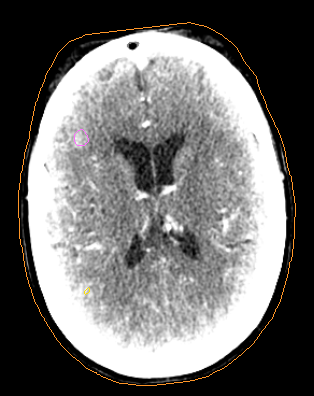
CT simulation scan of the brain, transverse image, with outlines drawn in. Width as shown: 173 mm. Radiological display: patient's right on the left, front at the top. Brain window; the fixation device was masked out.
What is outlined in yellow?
The gross tumor volume (GTV) of a metastasis in the right temporoparietal region.
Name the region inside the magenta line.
The gross tumor volume (GTV) of a metastasis in the right frontal lobe.
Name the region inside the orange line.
The external contour of the head.